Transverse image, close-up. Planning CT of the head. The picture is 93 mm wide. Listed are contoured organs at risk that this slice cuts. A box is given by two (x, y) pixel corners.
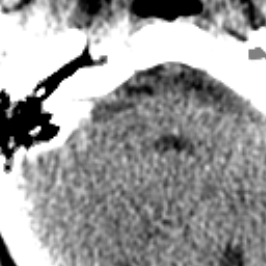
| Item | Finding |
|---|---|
| Brainstem | box (124, 82)-(218, 137) |